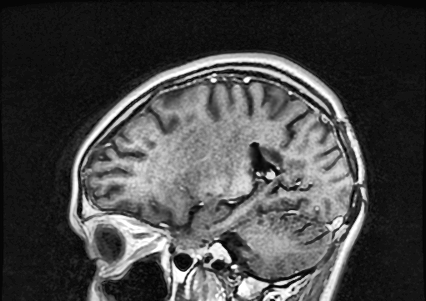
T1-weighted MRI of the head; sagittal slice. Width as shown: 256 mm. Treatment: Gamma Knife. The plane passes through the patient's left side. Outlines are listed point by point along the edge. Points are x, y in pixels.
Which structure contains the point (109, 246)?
The left eye.
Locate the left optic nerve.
outline 136,237 140,237 141,238 150,238 145,241 142,241 140,242 139,241 135,242 134,238
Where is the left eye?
outline 108,223 124,229 133,244 128,259 114,269 97,265 87,250 93,232